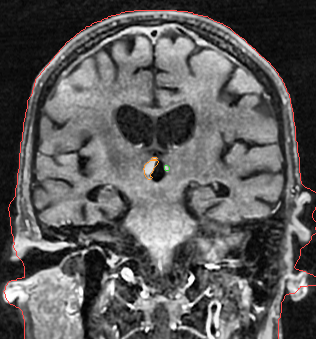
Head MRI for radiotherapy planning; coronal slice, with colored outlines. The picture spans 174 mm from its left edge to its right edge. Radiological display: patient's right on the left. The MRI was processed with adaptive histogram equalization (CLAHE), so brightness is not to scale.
{"orange": "the gross tumor volume (GTV) of a tumor in or next to the ventricles", "green": "the gross tumor volume (GTV) of a tumor on the left", "red": "the external contour of the head"}